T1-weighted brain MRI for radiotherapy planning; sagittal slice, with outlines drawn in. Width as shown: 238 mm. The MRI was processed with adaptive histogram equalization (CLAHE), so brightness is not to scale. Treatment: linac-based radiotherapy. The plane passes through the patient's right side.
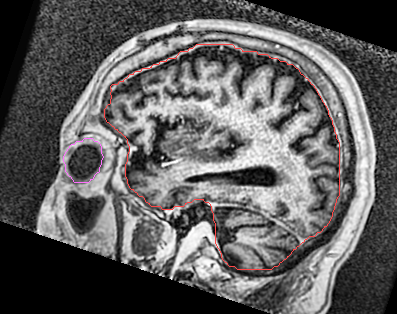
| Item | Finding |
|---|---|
| Magenta | the right eye |
| Red | the brain |